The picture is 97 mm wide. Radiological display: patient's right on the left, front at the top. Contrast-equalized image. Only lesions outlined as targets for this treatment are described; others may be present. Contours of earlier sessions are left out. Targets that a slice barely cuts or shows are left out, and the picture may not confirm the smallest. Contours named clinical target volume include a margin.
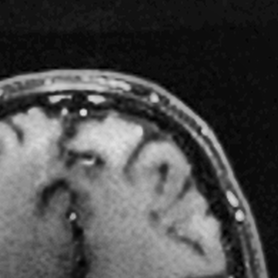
- T1-weighted brain MRI for radiotherapy planning, transverse image, close-up.
- In the left frontal lobe, a metastasis of 4 mm.